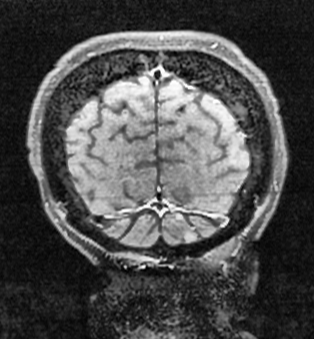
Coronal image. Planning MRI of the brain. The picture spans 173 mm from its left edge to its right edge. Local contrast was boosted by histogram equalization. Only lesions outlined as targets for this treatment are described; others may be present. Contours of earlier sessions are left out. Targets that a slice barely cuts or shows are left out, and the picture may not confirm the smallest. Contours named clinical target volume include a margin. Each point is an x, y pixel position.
- A metastasis in the left posterior fossa, 4 mm: (178, 217).
- There is a metastasis in the left cerebellar hemisphere, 7 x 6 mm, at (190, 238).